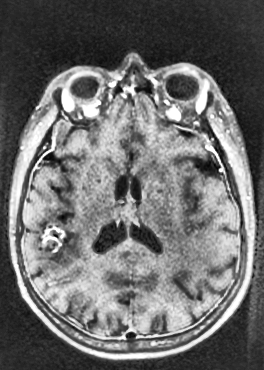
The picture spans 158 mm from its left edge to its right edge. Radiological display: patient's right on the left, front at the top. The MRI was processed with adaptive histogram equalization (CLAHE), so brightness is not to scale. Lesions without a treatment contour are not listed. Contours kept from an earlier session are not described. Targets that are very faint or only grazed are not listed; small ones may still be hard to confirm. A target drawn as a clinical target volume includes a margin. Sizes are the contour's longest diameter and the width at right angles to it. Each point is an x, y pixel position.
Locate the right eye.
(86, 84)
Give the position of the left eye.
(182, 85)
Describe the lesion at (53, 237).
In the right temporal lobe, a metastasis of 18 x 16 mm.
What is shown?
T1-weighted MRI of the head, axial image.